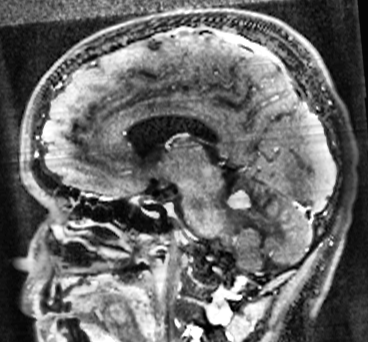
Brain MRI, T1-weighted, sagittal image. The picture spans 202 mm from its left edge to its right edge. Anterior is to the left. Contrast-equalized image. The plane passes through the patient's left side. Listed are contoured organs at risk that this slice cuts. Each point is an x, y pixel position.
Findings: Left optic tract: (160, 184). Left optic nerve: (135, 195). Position of the brainstem: (204, 203).